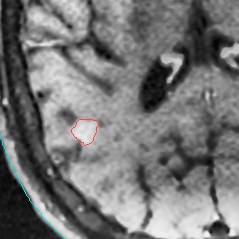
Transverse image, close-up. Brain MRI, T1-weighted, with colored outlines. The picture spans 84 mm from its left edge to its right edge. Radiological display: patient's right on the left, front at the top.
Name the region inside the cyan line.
The external contour of the head.
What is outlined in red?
The gross tumor volume (GTV) of a metastasis in the right temporoparietal region.